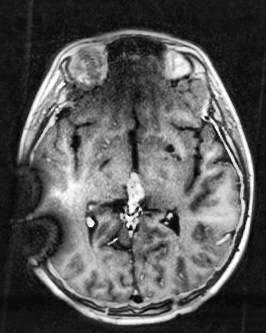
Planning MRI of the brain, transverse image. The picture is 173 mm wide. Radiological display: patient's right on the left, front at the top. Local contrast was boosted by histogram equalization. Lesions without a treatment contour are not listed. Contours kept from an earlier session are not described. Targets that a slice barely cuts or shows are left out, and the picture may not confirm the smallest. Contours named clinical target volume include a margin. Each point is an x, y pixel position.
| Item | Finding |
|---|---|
| Target | tumor in or next to the ventricles, 23 x 14 mm, (136, 193) |